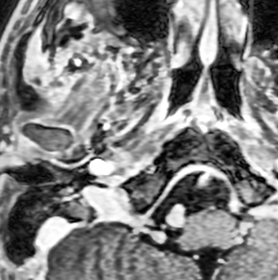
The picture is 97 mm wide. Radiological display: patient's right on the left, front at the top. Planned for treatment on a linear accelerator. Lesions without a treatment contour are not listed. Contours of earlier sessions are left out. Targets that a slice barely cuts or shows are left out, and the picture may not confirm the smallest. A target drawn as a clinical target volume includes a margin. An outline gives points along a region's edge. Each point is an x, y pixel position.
Findings: T1-weighted MRI of the head, transverse image, close-up. A tumor on the right measures 38 x 24 mm; position: outline 131,169 149,171 165,183 170,198 185,209 185,226 173,246 163,248 145,240 122,215 99,214 85,200 83,192 106,173 121,175; outline 129,95 138,95 142,113 137,120 123,123 117,119 117,103.
Impression: Tumor on the right.